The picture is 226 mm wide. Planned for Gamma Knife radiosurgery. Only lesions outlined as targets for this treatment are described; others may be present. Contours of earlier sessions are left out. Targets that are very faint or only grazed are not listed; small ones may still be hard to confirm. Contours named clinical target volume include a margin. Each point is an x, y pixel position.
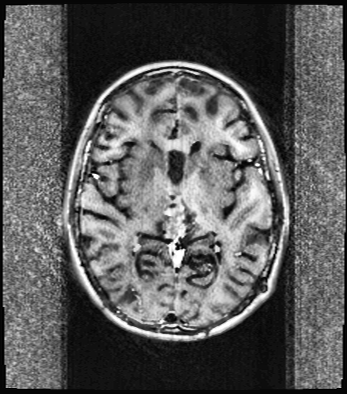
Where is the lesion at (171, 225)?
A tumor measures 34 x 20 mm.
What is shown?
Planning MRI of the brain, T1, transverse image.